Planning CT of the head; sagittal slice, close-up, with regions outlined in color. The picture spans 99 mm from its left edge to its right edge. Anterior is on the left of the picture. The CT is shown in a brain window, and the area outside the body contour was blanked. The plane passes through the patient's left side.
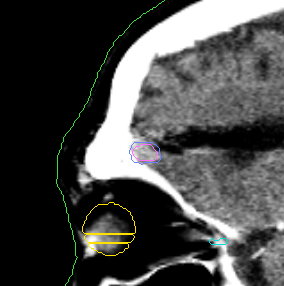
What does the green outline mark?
The external contour of the head.
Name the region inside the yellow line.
The left eye.
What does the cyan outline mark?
The left optic nerve.
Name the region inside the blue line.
The planning target volume (PTV).
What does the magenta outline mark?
The gross tumor volume (GTV) of a metastasis in the left frontal lobe.